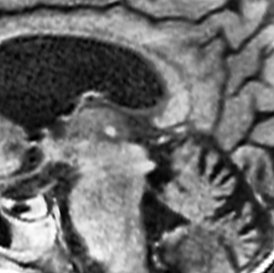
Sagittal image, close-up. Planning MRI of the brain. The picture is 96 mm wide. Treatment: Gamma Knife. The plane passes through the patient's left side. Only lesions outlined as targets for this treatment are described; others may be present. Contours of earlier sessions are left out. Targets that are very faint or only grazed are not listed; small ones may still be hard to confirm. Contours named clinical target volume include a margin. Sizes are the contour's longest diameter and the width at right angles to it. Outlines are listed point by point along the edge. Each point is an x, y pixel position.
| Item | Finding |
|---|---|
| Target | tumor on the left, 5 mm, outline (103, 126) (110, 126) (114, 128) (115, 132) (111, 135) (105, 135) (100, 130) |